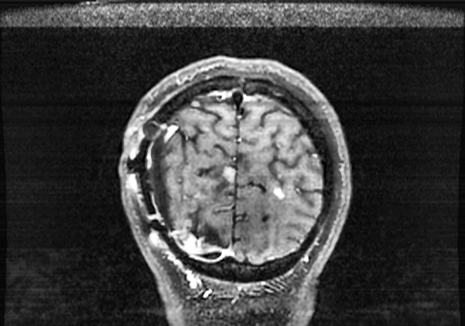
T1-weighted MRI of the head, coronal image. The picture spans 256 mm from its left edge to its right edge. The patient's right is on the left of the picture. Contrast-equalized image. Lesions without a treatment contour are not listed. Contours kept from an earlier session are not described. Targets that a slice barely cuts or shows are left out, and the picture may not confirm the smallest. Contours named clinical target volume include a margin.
{"target 1": "surgical cavity on the right, 24 x 18 mm", "target 2": "metastasis in the left parieto-occipital region, 7 x 5 mm", "target 3": "metastasis in the left parieto-occipital region, 4 mm"}